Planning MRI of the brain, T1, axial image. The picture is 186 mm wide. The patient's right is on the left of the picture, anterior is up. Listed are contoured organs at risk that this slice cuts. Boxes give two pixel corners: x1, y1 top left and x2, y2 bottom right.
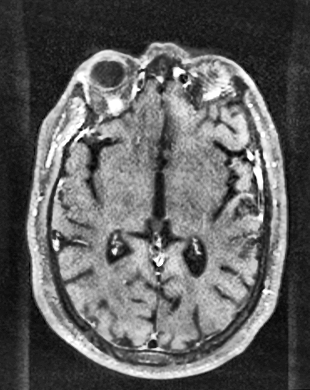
The right eye is at box x1=85 y1=48 x2=128 y2=91.